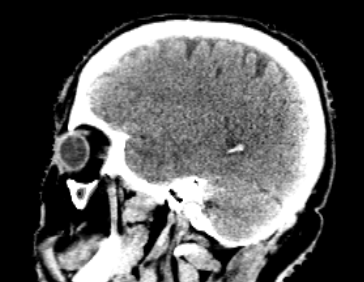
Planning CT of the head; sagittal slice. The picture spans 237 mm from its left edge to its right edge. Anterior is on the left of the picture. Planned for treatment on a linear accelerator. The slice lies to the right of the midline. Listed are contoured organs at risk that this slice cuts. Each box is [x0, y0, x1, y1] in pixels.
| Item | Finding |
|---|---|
| Right eye | box [55, 134, 91, 169] |